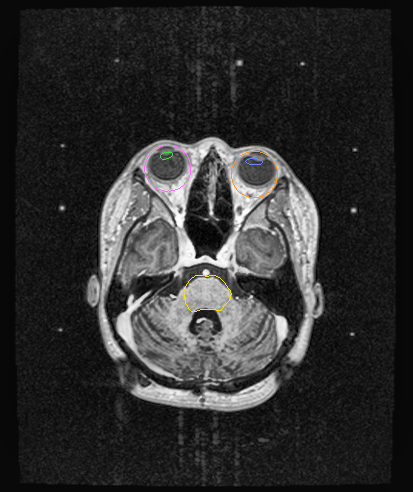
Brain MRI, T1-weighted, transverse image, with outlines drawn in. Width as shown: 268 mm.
- Blue: the left lens.
- Magenta: the right eye.
- Orange: the left eye.
- Green: the right lens.
- Yellow: the brainstem.